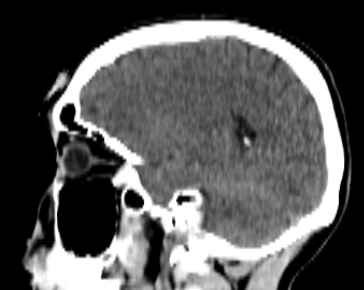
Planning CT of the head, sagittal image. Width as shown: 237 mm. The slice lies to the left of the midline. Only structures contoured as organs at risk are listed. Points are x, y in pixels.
Findings: Left eye: (75, 158). The left optic nerve is at (98, 162).